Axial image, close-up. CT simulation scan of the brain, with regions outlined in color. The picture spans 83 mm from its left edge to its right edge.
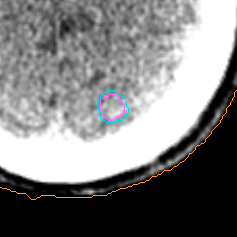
{"magenta": "the gross tumor volume (GTV) of a metastasis in the left frontal lobe", "cyan": "the planning target volume (PTV)", "orange": "the external contour of the head"}